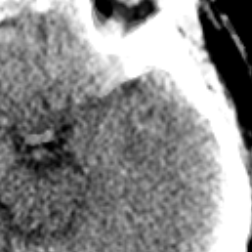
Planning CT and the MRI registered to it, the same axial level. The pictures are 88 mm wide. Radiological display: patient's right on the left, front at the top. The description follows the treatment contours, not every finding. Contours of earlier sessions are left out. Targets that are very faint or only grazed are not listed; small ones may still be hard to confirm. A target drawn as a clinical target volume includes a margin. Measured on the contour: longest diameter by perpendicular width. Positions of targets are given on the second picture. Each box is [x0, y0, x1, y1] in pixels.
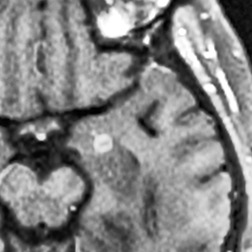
Findings: There is a metastasis in the left temporal lobe, 6 mm, at box [95, 136, 111, 152].